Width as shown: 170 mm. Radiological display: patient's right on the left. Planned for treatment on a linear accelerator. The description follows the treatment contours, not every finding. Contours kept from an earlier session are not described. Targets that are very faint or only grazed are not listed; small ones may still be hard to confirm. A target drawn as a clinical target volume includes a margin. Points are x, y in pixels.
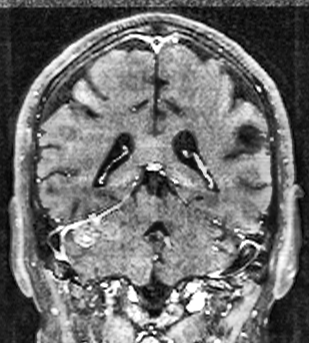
- Planning MRI of the brain, T1; coronal slice.
- There is a clinical target volume in the right posterior fossa, 34 x 22 mm, at (94, 229).